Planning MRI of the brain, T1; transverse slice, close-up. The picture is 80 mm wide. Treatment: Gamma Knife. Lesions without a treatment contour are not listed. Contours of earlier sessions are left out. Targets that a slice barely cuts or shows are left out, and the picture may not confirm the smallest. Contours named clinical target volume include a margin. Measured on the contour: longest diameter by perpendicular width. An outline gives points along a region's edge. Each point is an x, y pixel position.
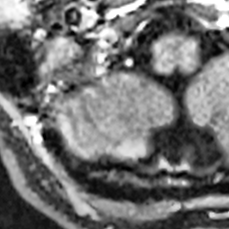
There is a metastasis in the right cerebellar hemisphere, 11 x 8 mm, at outline 130,139 144,139 150,145 148,154 144,157 128,158 121,153 119,145.